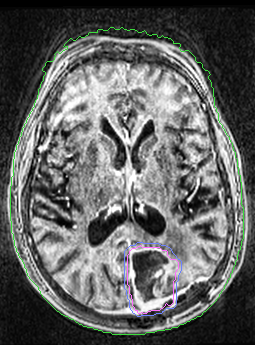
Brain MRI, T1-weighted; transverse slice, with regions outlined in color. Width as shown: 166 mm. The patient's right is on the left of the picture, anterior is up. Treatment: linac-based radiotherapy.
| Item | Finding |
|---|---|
| Magenta | the clinical target volume around a surgical cavity in the left parieto-occipital region |
| Blue | the planning target volume (PTV) |
| Green | the external contour of the head |